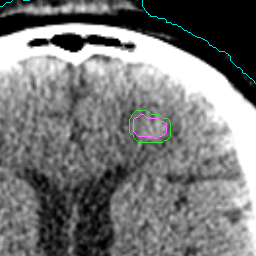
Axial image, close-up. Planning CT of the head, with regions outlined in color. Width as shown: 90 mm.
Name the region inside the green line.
The planning target volume (PTV).
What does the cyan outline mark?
The external contour of the head.
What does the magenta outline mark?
The gross tumor volume (GTV) of a metastasis in the left frontal lobe.